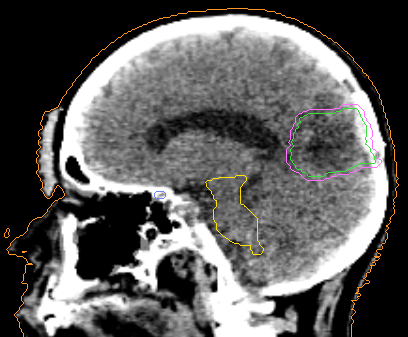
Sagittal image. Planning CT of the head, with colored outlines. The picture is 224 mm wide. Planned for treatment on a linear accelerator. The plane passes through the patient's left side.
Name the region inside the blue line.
The left optic nerve.
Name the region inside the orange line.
The external contour of the head.
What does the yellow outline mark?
The brainstem.
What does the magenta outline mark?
The planning target volume (PTV).
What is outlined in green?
The clinical target volume around a surgical cavity in the left parieto-occipital region.